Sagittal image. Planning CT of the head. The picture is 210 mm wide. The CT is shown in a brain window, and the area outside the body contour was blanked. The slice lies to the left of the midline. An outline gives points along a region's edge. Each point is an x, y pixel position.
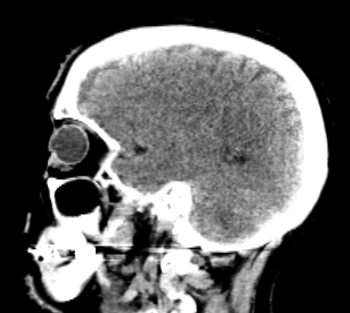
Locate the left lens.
outline 57,134 60,136 60,145 59,150 54,151 52,145
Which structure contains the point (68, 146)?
The left eye.
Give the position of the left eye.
outline 62,125 75,125 88,135 88,155 77,166 56,163 47,150 52,132